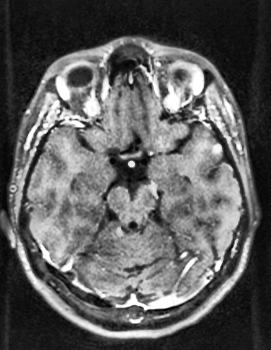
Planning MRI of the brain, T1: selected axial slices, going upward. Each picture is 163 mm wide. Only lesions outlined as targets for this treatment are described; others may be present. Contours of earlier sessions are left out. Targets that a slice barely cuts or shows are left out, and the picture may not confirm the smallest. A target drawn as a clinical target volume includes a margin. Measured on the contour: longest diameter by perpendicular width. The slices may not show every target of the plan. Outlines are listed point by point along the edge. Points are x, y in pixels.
There is a metastasis in the right cerebellar hemisphere, 9 x 5 mm, at outline 114,225 120,225 126,233 123,238 117,236 114,231. A metastasis in the left temporal lobe measures 7 x 6 mm; position: outline 217,144 222,145 222,151 220,153 214,154 213,147.
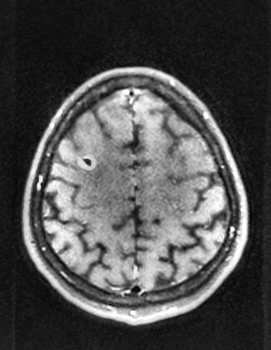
There is a metastasis in the right frontal lobe, 12 x 10 mm.
{"targets": "3, 0.83 mL in all", "largest": "metastasis in the right frontal lobe, 0.57 mL"}